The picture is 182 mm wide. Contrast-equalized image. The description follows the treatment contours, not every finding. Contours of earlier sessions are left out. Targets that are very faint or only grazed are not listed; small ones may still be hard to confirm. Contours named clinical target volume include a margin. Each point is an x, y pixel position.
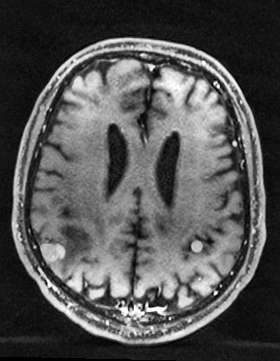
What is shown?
T1-weighted brain MRI for radiotherapy planning; transverse slice.
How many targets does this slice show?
Two.
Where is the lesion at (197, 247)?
A metastasis of 9 mm lies in the left parietal lobe.
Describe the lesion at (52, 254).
A metastasis of 17 x 14 mm lies in the right parietal lobe.